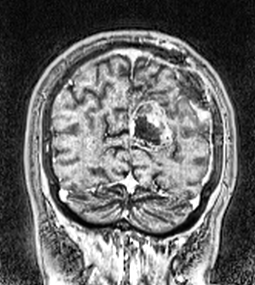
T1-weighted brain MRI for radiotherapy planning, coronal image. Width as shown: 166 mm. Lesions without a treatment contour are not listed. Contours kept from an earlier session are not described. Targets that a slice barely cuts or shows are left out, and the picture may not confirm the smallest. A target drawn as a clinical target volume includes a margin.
Findings: A clinical target volume around a surgical cavity of 37 x 31 mm lies in the left parieto-occipital region.
Impression: Clinical target volume around a surgical cavity in the left parieto-occipital region.